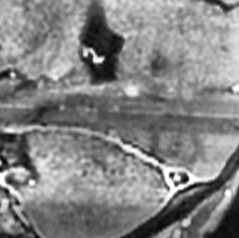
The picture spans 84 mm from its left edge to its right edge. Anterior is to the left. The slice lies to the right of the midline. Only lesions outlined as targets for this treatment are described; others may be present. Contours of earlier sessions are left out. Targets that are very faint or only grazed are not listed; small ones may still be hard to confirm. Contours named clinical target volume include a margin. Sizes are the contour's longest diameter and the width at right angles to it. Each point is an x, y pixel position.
{"study": "Sagittal image, close-up. Planning MRI of the brain, T1", "target": "metastasis in the right temporal lobe, 6 mm, (132, 90)"}